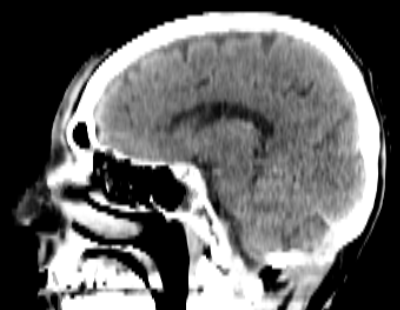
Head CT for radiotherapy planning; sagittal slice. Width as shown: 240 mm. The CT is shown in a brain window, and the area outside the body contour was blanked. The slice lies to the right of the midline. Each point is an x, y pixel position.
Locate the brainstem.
(232, 192)